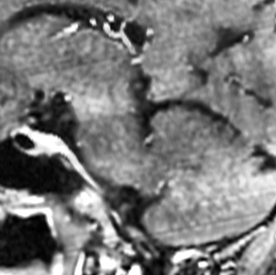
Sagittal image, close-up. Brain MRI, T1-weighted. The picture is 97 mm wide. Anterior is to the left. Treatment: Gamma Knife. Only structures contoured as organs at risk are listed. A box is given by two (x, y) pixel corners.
Brainstem: box (58, 83)-(162, 190).